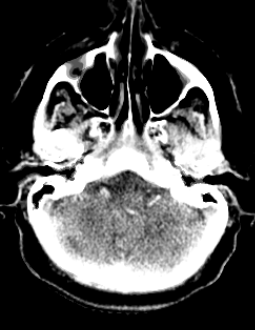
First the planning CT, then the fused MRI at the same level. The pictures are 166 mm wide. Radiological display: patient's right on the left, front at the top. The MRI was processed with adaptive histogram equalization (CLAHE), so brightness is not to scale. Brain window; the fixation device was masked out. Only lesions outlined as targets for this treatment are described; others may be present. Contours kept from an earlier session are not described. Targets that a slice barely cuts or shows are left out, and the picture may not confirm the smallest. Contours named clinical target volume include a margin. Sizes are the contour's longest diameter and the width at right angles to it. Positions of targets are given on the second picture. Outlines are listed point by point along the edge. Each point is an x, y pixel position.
Brainstem: outline 120,186 140,188 145,208 140,211 133,211 126,206 120,210 109,208 108,202 113,192.
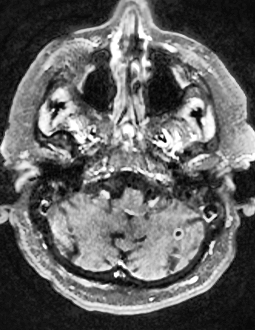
- A metastasis in the left cerebellar hemisphere measures 8 x 7 mm; position: outline 177,227 182,227 184,229 185,236 183,239 177,239 174,235 174,231.